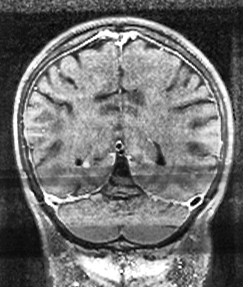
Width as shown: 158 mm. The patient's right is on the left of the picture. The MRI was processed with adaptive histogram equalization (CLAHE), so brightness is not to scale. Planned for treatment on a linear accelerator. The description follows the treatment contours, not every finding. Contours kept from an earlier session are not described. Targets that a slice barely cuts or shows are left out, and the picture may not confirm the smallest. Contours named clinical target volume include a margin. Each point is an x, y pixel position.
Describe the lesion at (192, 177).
There is a metastasis in the left temporal lobe, 4 mm.
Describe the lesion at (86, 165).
There is a metastasis in the right temporal lobe, 6 mm.
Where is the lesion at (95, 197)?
A metastasis of 8 x 4 mm lies in the right cerebellar hemisphere.
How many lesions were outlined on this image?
Three.